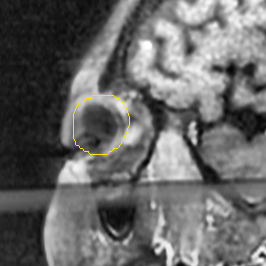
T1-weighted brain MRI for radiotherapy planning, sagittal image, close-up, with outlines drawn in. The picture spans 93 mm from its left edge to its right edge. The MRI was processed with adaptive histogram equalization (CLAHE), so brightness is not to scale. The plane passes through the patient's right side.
- Yellow: the right eye.